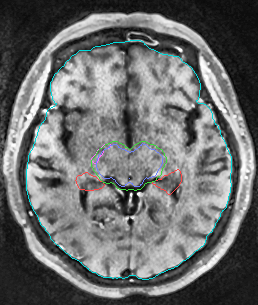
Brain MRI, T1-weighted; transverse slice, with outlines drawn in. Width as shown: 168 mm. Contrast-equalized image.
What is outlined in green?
The planning risk volume of the brainstem, which adds a margin to it.
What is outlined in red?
The hippocampus.
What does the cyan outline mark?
The brain.
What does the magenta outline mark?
The right optic tract.
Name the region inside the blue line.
The brainstem.